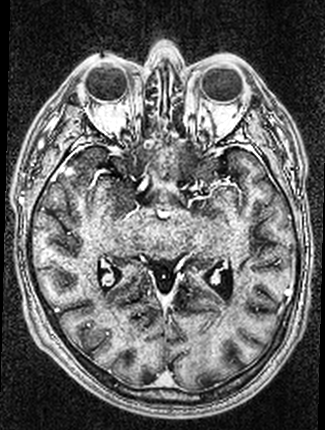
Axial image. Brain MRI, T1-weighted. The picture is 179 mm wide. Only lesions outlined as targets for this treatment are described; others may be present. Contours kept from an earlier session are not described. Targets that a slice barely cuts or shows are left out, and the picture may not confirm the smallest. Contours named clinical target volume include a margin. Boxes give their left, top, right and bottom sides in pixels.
{"target": "metastasis in the right temporal lobe, 7 x 6 mm, box left=65, top=163, right=77, bottom=173"}